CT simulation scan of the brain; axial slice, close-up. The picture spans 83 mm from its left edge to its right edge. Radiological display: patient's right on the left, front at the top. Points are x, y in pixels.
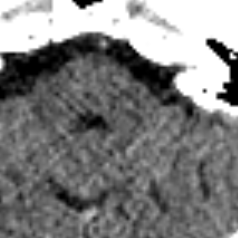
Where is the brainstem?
(88, 84)